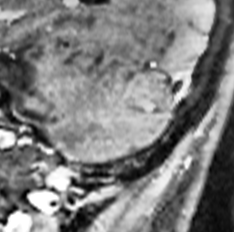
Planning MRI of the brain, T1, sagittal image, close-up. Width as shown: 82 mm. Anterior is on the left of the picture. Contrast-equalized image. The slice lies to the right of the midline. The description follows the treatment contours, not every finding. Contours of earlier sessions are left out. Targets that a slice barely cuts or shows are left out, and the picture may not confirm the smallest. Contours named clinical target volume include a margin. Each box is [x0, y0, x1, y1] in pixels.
A metastasis in the right cerebellar hemisphere, 6 x 4 mm: box [140, 96, 155, 111].